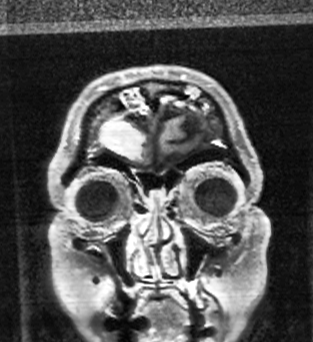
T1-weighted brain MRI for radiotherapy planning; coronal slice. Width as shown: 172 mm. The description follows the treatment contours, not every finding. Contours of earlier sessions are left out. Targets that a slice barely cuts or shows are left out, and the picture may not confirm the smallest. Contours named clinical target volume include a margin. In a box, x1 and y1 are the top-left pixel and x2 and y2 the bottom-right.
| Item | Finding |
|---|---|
| Target | metastasis in the right frontal lobe, 30 x 20 mm, box x1=98 y1=118 x2=143 y2=165 |